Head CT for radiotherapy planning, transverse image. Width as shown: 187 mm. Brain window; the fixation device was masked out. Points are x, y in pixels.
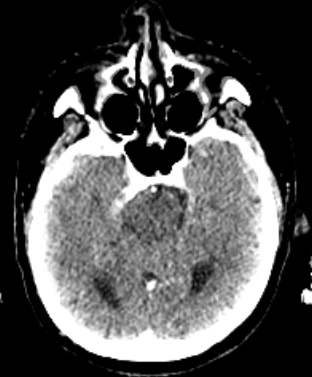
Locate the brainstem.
(151, 213)